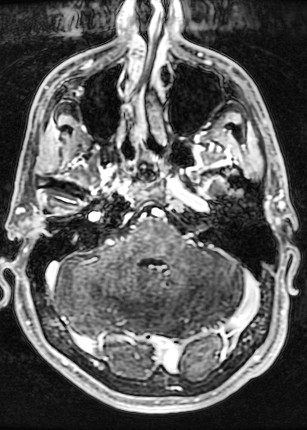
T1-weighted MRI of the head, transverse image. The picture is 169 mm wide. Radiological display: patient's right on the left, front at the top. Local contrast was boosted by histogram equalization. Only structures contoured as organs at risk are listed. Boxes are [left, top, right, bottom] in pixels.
{"brainstem": "box [124, 216, 182, 263]"}